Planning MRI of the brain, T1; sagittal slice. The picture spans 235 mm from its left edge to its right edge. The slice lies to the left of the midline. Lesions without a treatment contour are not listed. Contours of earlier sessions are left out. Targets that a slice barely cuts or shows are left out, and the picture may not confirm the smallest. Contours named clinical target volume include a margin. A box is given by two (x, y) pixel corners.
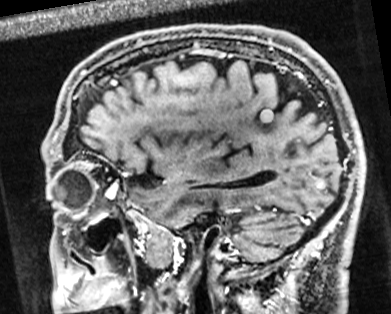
{"target": "metastasis in the left parietal lobe, 9 mm, box (261, 110)-(275, 123)", "left eye": "box (50, 165)-(96, 210)", "left lens": "box (57, 175)-(71, 190)"}